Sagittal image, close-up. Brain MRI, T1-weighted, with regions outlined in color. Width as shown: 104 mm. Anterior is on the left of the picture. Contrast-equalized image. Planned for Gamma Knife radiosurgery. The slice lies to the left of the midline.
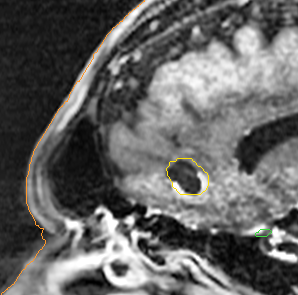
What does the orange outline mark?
The external contour of the head.
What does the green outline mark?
The left optic nerve.
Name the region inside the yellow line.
The gross tumor volume (GTV) of a metastasis in the left frontal lobe.